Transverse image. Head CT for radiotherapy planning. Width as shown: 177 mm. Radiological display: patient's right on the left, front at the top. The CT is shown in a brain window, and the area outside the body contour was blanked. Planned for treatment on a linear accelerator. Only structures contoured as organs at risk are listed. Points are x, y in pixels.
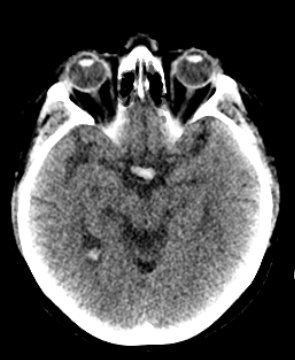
{"left eye": "(197, 66)", "brainstem": "(143, 213)", "right eye": "(85, 69)", "right lens": "(81, 61)", "optic chiasm": "(150, 162)", "left lens": "(196, 56)"}